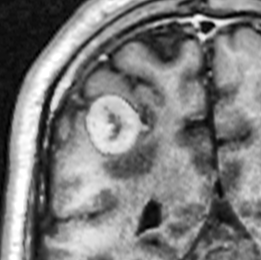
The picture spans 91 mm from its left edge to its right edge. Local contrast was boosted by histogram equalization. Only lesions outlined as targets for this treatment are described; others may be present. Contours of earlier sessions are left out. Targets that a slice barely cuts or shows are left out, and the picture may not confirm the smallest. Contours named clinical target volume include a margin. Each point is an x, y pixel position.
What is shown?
Coronal image, close-up. Planning MRI of the brain.
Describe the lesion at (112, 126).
There is a metastasis in the right posterior parietal lobe, 21 x 19 mm.